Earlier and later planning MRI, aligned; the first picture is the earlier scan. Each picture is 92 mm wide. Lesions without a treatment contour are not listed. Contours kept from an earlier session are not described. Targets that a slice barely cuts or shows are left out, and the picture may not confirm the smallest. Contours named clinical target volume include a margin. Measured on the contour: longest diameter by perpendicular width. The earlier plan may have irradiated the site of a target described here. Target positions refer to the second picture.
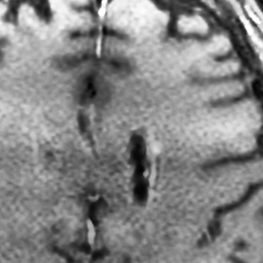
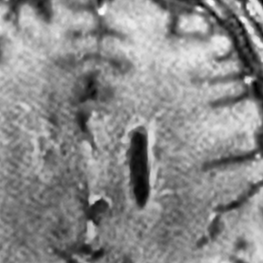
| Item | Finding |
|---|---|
| Target 1 | new metastasis in or next to the ventricles, 5 mm, not a target earlier |